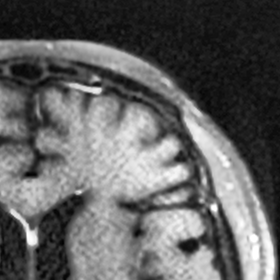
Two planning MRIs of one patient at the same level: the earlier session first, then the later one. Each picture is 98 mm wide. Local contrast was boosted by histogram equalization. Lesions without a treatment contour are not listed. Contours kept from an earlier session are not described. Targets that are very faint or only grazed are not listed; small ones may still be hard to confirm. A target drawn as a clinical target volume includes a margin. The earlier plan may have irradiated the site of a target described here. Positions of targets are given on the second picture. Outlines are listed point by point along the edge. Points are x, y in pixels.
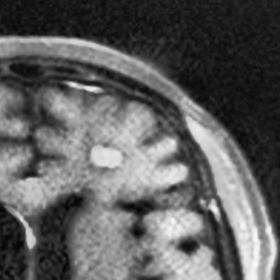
- On the later scan a metastasis in the left frontal lobe was outlined as a new target, 12 x 8 mm, position outline 98,144 122,152 123,163 114,168 96,166 91,161 91,149; the earlier plan had no target here.